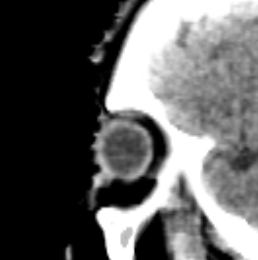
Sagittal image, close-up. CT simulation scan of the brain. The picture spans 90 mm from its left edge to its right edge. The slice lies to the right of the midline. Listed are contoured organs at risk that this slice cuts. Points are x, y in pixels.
- Position of the right eye: (123, 151).